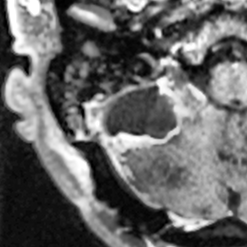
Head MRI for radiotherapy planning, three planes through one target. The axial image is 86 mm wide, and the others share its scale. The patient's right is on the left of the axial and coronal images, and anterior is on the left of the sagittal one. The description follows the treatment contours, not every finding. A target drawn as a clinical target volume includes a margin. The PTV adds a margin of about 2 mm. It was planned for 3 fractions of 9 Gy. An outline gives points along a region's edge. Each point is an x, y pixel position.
Axial: 39 mm across and 38 mm from front to back, outline 163,76 179,87 195,116 169,142 142,146 130,154 136,181 125,185 103,146 89,135 83,108 98,95 111,95 127,85.
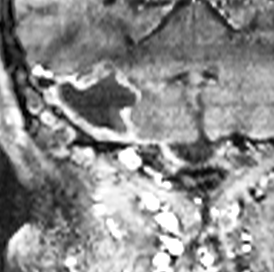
Coronal: 35 mm wide and 27 mm high, outline 85,67 120,70 132,87 144,92 142,105 132,117 141,142 98,142 74,119 50,107 43,92 55,83 53,76 68,76.
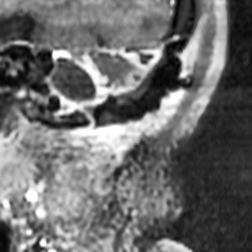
Sagittal: 35 mm from front to back and 23 mm high.
The clinical target volume around a surgical cavity in the right cerebellar hemisphere measures 39 mm from side to side, 40 mm from front to back and 28 mm in height, with a volume of 11.9 mL. The brainstem is 6 mm away.